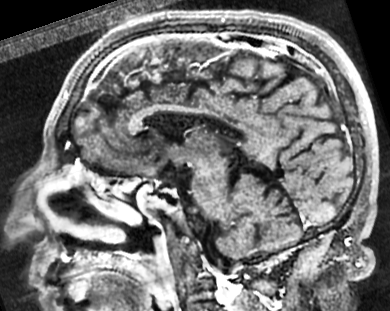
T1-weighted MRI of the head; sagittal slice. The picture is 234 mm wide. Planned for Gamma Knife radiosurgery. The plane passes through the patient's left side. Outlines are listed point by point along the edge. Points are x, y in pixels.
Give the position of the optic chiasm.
outline 175,164 179,165 176,169 169,170 162,174 147,176 147,173 149,171 159,169 168,169
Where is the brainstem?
outline 219,157 224,157 230,163 227,176 227,199 231,213 229,229 225,229 219,219 204,214 191,194 194,176 191,167
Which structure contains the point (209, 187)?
The brainstem.